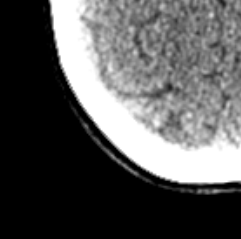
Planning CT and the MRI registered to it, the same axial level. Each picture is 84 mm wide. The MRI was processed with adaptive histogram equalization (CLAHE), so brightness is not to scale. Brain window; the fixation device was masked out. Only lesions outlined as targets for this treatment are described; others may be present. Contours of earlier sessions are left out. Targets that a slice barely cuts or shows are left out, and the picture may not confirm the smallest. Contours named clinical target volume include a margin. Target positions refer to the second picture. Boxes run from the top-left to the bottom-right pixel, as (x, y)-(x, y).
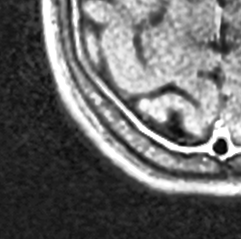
There is a metastasis in the right parietal lobe, 5 mm, at box (139, 99)-(151, 113).